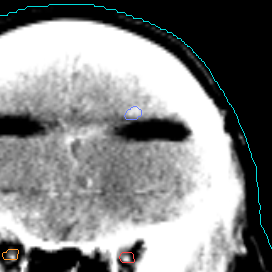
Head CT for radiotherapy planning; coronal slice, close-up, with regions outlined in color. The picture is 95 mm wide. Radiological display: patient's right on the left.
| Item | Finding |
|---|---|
| Blue | the gross tumor volume (GTV) of a metastasis in the left frontal lobe |
| Cyan | the external contour of the head |
| Orange | the right optic nerve |
| Red | the left optic nerve |